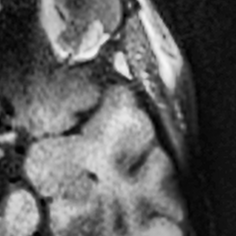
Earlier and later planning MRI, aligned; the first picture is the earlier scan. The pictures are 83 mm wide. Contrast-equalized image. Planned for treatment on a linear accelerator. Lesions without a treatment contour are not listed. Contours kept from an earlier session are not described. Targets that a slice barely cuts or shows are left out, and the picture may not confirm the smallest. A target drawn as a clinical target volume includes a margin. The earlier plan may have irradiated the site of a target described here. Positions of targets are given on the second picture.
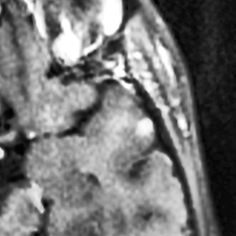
- New target on the later scan: a metastasis in the left temporal lobe, 7 x 6 mm. The earlier plan had no target at this site.